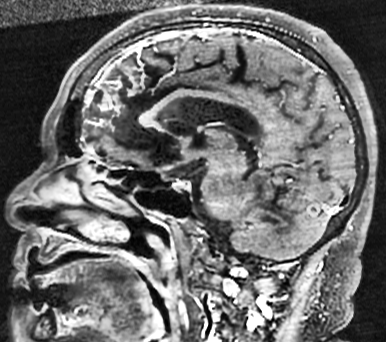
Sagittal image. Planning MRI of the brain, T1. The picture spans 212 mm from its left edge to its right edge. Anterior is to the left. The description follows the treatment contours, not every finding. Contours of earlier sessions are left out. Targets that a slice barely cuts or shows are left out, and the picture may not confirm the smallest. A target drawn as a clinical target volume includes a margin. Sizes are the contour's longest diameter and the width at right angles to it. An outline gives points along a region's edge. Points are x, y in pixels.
- There is a metastasis along the left side of the tentorium, 12 x 9 mm, at outline 314,198 321,202 321,213 308,219 307,205.
- Position of the brainstem: outline 205,156 248,156 245,181 240,186 245,223 220,220 206,203 201,189 209,170.
- Position of the left optic nerve: outline 161,167 166,167 166,169 164,170 166,173 164,176 161,175 161,173 159,169.